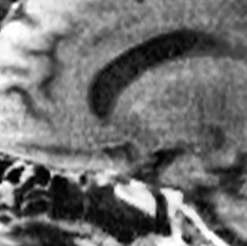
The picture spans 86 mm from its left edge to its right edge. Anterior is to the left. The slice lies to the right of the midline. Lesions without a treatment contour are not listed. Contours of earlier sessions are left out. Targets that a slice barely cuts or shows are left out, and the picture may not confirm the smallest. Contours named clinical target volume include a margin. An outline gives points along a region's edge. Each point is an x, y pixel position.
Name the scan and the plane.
T1-weighted brain MRI for radiotherapy planning; sagittal slice, close-up.
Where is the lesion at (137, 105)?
A metastasis in the right deep gray matter region measures 4 mm.